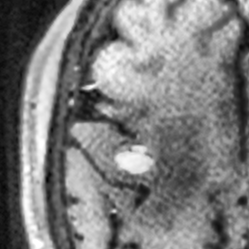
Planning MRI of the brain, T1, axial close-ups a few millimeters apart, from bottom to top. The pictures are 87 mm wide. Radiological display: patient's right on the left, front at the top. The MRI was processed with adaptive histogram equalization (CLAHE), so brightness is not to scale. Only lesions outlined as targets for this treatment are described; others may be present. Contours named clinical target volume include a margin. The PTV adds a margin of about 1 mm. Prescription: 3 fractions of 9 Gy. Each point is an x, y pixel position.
Axial: 12 mm across and 10 mm from front to back, (136, 158).
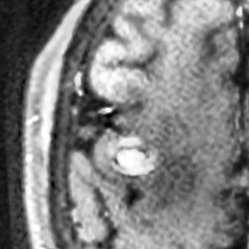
Axial: 16 mm across and 14 mm from front to back, (133, 156).
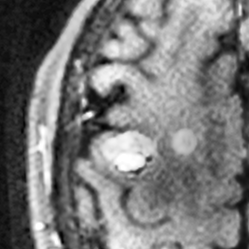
Axial: 19 mm across and 14 mm from front to back, (126, 153).
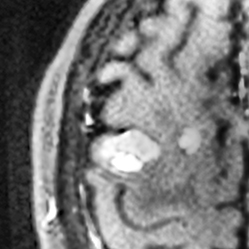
Axial: 22 mm across and 14 mm from front to back.
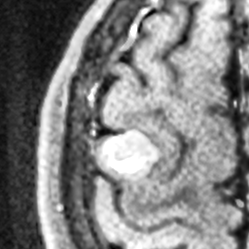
Axial: 21 mm across and 17 mm from front to back, (131, 155).
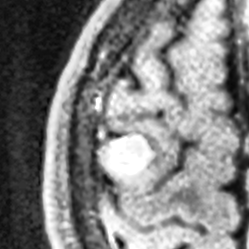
Axial: 15 mm across and 15 mm from front to back, (128, 157).
The metastasis in the right frontal lobe measures 22 mm from side to side, 17 mm from front to back and 23 mm in height, with a volume of 3.3 mL.